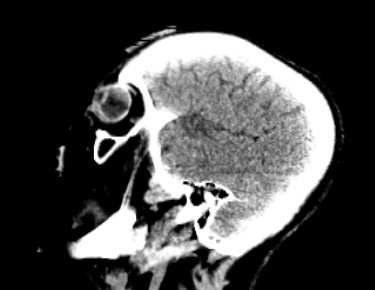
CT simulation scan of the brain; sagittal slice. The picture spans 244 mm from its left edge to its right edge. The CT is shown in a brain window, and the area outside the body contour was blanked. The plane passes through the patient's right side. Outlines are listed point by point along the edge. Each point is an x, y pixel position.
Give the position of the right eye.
outline 109,85 123,90 130,100 126,118 116,125 97,121 89,107 94,94